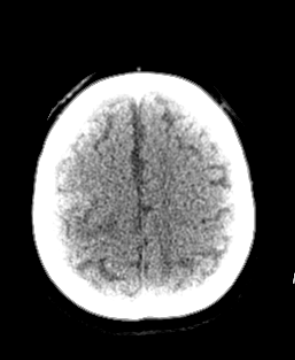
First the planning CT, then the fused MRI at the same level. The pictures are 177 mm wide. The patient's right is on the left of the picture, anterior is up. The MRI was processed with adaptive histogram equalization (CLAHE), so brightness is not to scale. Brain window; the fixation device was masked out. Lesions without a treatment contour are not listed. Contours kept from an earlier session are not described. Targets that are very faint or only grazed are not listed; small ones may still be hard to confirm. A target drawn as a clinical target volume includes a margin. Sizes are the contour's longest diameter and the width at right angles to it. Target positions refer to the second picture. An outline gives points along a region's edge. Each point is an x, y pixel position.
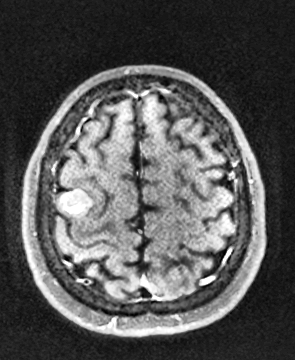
There is a metastasis in the right frontal lobe, 21 x 17 mm, at outline 76,189 84,191 93,200 93,206 89,208 87,214 82,217 65,214 58,201 61,199 64,193 73,192.